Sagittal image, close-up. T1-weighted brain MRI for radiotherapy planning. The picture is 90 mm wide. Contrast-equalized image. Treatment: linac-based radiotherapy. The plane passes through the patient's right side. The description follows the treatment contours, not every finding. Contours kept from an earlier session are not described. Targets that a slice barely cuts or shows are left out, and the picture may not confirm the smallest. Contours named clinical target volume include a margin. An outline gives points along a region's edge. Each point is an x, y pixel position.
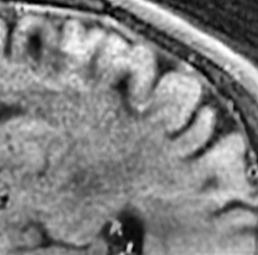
- There is a metastasis in the right precentral gyrus, 4 mm, at outline 141,107 145,110 145,116 139,116 137,113 137,108.